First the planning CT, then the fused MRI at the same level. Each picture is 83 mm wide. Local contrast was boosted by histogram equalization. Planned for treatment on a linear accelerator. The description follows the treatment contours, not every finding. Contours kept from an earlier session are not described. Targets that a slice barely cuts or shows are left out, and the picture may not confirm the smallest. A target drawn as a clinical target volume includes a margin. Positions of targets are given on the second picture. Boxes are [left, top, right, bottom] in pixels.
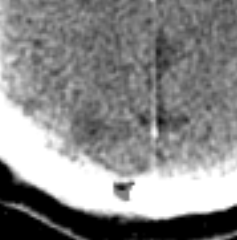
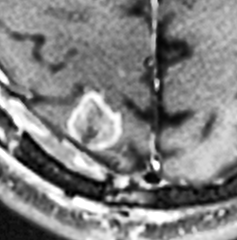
There is a metastasis in the right parietal lobe, 24 x 21 mm, at box [65, 89, 127, 153].